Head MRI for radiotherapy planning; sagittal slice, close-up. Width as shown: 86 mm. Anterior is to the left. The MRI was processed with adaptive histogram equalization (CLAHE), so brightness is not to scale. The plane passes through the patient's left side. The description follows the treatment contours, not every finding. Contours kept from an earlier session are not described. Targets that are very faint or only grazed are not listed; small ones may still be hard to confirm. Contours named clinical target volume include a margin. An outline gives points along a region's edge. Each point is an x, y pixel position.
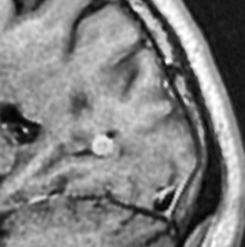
Findings: A metastasis in the left occipital lobe measures 9 x 8 mm; position: outline 100,134 114,143 112,154 96,156 92,151 92,140.
Impression: Metastasis in the left occipital lobe.